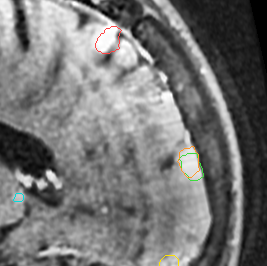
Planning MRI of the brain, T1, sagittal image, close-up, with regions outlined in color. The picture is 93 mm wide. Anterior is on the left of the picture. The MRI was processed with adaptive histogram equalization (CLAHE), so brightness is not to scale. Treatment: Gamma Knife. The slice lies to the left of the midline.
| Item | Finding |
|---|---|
| Green | the gross tumor volume (GTV) of a metastasis in the left occipital lobe |
| Red | the gross tumor volume (GTV) of a metastasis in the left parietal lobe |
| Cyan | the gross tumor volume (GTV) of a metastasis in the left thalamus |
| Orange | the gross tumor volume (GTV) of a metastasis in the left occipital lobe |
| Yellow | the prescription isodose surface of an earlier Gamma Knife session (20 Gy, 50% line) |